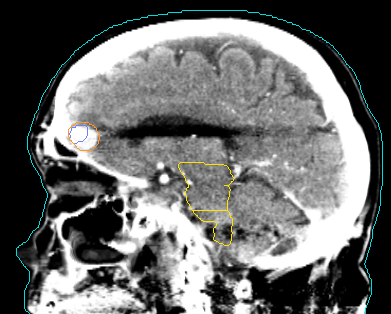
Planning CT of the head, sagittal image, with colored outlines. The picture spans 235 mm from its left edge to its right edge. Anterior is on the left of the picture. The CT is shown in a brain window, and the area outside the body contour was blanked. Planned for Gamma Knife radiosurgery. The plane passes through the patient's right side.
{"blue": "the gross tumor volume (GTV) of a metastasis in the right frontal lobe", "orange": "the clinical target volume (CTV)", "cyan": "the external contour of the head", "yellow": "the brainstem"}